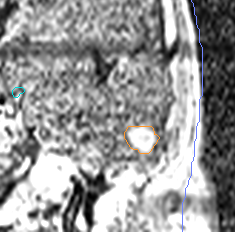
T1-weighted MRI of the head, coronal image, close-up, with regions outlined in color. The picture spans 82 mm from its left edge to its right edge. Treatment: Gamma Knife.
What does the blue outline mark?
The external contour of the head.
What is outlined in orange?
The gross tumor volume (GTV) of a metastasis on the left.
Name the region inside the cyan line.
The left optic tract.